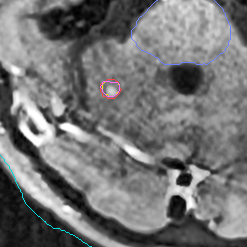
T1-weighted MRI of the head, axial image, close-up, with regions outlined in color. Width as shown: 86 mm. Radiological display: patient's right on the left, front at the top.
- Yellow: a prescription isodose surface of an earlier Gamma Knife session.
- Red: the contour of a metastasis in the right cerebellar hemisphere, which the earlier plan also has.
- Magenta: a prescription isodose surface of an earlier Gamma Knife session.
- Blue: the brainstem.
- Cyan: the external contour of the head.